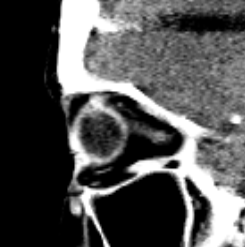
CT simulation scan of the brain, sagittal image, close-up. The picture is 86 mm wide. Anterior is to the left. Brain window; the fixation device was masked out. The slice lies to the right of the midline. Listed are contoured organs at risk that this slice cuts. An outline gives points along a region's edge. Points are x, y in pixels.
Position of the right optic nerve: outline 151,127 169,129 173,144 155,142.